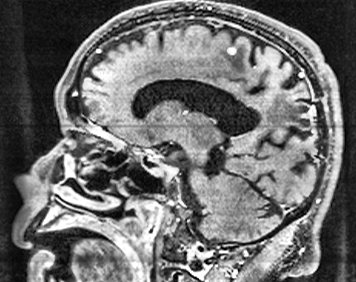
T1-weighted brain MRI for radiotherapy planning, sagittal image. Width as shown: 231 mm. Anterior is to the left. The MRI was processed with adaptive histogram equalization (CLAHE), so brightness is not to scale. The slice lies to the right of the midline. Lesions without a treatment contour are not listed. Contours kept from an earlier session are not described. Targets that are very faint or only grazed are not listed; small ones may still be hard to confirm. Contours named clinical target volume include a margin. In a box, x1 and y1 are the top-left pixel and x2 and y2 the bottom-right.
A metastasis in the right frontal lobe measures 7 mm; position: box x1=226 y1=49 x2=236 y2=58.